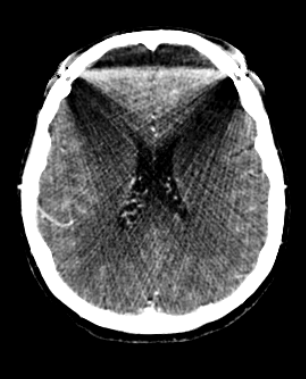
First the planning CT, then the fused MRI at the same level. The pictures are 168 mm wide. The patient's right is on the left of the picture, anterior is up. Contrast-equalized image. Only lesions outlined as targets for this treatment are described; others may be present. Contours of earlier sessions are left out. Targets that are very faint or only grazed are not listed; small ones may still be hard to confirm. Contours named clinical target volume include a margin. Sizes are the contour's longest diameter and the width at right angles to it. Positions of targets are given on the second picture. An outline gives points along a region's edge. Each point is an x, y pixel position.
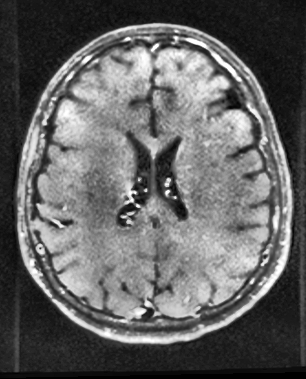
{"target": "metastasis in the left frontal lobe, 3 mm, outline (206, 142) (211, 143) (209, 147) (206, 147)"}